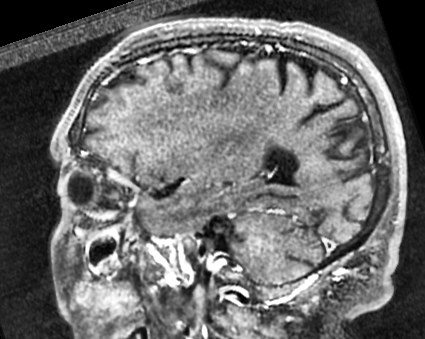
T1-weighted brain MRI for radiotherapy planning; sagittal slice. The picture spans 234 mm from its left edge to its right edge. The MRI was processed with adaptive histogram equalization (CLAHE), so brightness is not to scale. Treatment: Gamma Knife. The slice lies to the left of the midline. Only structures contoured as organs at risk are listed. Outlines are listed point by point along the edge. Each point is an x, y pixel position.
Position of the left optic nerve: outline 108,192 111,193 120,193 120,195 118,196 106,195 106,193.